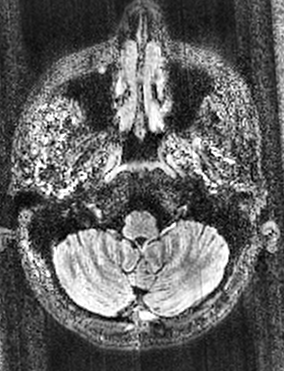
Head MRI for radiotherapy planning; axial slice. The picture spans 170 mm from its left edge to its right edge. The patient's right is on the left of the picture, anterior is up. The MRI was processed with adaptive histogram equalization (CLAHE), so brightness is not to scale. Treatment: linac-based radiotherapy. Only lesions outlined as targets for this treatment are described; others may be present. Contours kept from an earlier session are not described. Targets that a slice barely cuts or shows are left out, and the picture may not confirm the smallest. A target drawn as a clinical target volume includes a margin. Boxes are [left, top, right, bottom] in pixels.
A metastasis in the right cerebellar hemisphere measures 5 mm; position: box [99, 260, 106, 267]. Brainstem: box [122, 212, 160, 242].